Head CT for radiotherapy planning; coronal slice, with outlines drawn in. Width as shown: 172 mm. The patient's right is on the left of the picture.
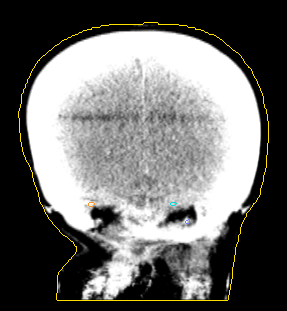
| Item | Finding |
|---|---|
| Blue | the gross tumor volume (GTV) of a metastasis in the left cerebellar hemisphere |
| Orange | the prescription isodose surface of an earlier Gamma Knife session (20 Gy, 85% line) |
| Cyan | the gross tumor volume (GTV) of a metastasis in the left cerebellar hemisphere |
| Yellow | the external contour of the head |